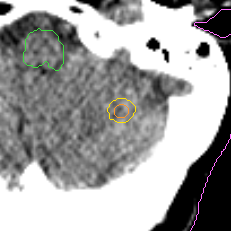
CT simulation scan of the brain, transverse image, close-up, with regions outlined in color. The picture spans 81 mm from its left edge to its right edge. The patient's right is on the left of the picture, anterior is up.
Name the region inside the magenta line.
The external contour of the head.
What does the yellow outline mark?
The planning target volume (PTV).
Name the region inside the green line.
The brainstem.
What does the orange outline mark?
The gross tumor volume (GTV) of a metastasis in the left cerebellar hemisphere.